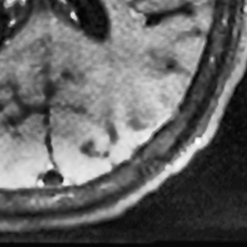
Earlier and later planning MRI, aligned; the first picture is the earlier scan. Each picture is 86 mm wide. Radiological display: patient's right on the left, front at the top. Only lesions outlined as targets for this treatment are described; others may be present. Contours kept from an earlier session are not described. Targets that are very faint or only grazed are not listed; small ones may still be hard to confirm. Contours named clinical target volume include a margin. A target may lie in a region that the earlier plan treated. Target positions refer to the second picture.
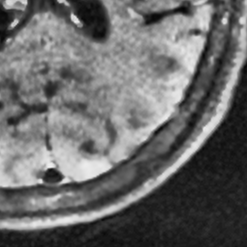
New target on the later scan: a metastasis in the left occipital lobe, 13 x 7 mm. The earlier plan had no target at this site.